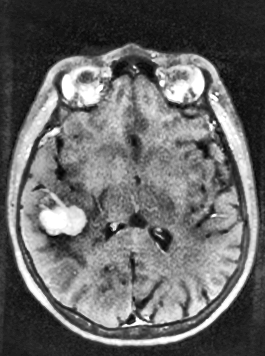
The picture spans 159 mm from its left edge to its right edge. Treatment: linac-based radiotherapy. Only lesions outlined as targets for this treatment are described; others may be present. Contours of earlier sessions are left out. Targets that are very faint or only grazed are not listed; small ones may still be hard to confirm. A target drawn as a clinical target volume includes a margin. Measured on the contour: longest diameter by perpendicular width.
{"study": "T1-weighted MRI of the head, transverse image", "target": "metastasis on the right, 30 x 25 mm"}